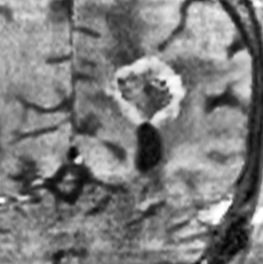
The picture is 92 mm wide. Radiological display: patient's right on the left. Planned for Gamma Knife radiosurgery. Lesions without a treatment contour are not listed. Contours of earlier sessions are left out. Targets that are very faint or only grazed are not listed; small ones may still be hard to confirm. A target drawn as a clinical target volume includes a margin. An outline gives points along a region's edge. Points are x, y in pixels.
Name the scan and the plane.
Planning MRI of the brain, T1; coronal slice, close-up.
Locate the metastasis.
A metastasis in the left periventricular region, 29 x 22 mm: outline 141,59 173,66 184,84 183,111 121,111 111,101 110,75; outline 125,113 180,113 180,117 169,126 155,130 150,126 134,128.